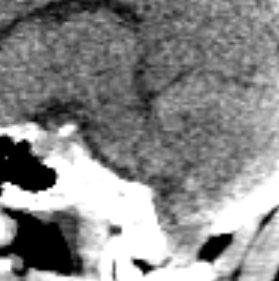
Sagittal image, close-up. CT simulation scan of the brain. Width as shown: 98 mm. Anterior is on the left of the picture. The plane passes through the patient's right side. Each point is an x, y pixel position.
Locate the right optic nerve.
(11, 137)
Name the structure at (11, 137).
The right optic nerve.
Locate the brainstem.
(117, 127)